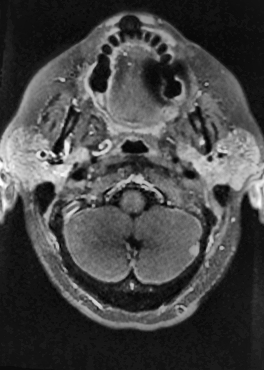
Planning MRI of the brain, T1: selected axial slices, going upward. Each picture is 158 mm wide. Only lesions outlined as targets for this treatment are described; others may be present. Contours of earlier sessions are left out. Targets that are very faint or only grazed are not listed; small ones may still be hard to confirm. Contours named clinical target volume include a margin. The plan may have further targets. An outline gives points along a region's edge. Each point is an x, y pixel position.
A metastasis in the left cerebellar hemisphere, 7 mm: outline 197,245 199,247 198,255 191,255 190,248.
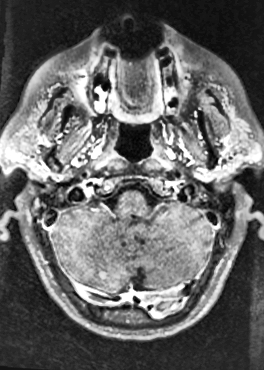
In the right cerebellar hemisphere, a metastasis of 4 mm. There is a metastasis in the right cerebellar hemisphere, 5 mm.
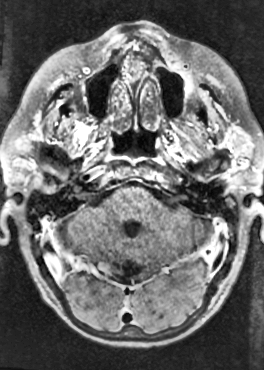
A metastasis in the right cerebellar hemisphere, 11 x 6 mm: outline 98,262 104,262 109,265 113,274 109,276 105,275 98,268.
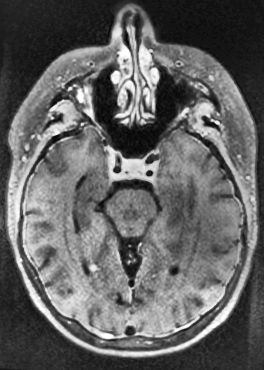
A metastasis in the right temporal lobe, 5 mm: outline 90,265 95,265 97,270 91,272 89,269.
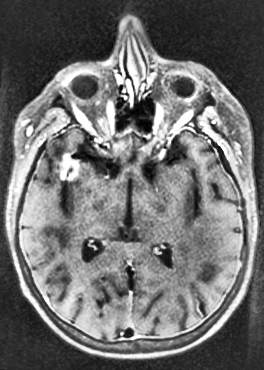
A metastasis in the right temporal lobe measures 18 x 13 mm; position: outline 67,153 71,154 70,156 73,159 78,160 80,164 79,176 71,182 64,182 60,179 59,162 63,155.
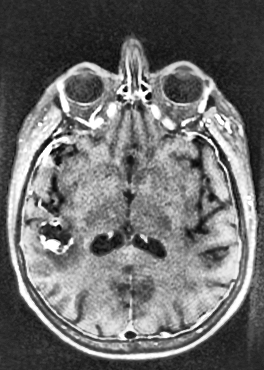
There is a metastasis in the right temporal lobe, 13 x 11 mm, at outline 45,150 50,150 49,153 52,156 56,157 55,167 38,169 39,157. There is a metastasis in the right temporal lobe, 23 x 19 mm, at outline 51,220 58,220 72,233 73,244 63,255 49,251 38,239 39,226.
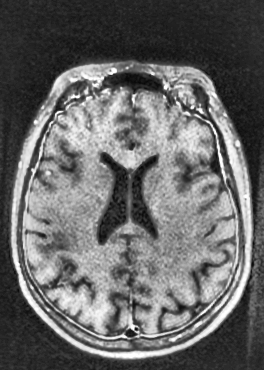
There is a metastasis in the right frontotemporal region, 4 mm, at outline 46,171 50,171 51,176 47,176. A metastasis in the right frontal lobe, 4 mm: outline 104,163 108,165 108,168 107,169 104,169 103,168 103,164.
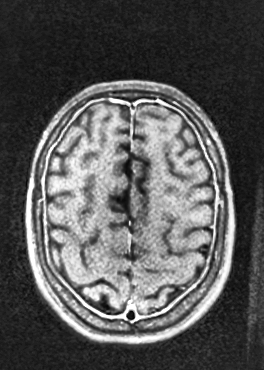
There is a metastasis in the right parietal lobe, 6 mm, at outline 86,286 90,288 89,296 82,294.
The largest target shown is the metastasis in the right temporal lobe, 4.0 mL.